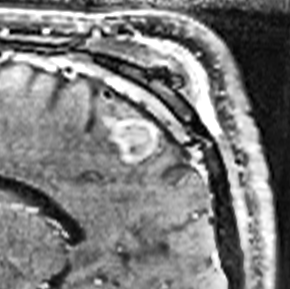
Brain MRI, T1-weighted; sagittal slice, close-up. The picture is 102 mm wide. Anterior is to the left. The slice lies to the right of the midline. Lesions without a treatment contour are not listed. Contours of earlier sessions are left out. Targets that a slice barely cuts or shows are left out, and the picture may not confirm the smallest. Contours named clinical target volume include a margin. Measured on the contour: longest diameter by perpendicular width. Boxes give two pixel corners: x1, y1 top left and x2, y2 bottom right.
There is a metastasis in the right parietal lobe, 23 x 19 mm, at box x1=105 y1=122 x2=164 y2=171.